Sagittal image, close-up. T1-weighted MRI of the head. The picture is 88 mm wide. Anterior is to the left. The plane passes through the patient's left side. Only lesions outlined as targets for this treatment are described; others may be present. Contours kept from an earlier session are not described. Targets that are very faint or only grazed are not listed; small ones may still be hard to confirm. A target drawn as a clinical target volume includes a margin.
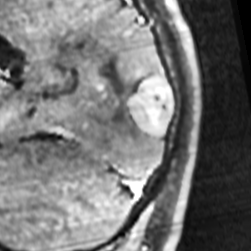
- A metastasis in the left occipital lobe measures 22 x 17 mm.